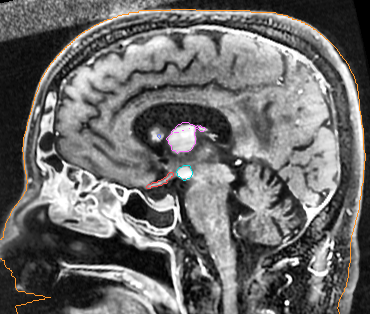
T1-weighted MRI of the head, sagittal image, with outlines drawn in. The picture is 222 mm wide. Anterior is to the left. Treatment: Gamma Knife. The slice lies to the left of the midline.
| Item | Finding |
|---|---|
| Magenta | the gross tumor volume (GTV) of a tumor in or next to the ventricles |
| Cyan | the gross tumor volume (GTV) of a tumor on the left |
| Blue | the gross tumor volume (GTV) of a tumor in or next to the ventricles |
| Orange | the external contour of the head |
| Red | the optic apparatus |